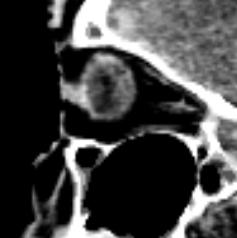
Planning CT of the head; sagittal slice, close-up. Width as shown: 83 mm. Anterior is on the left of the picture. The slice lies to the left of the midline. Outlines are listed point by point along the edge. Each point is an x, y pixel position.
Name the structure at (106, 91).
The left eye.
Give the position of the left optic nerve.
outline (155, 102) (187, 102) (197, 113) (174, 114) (165, 111) (162, 105) (155, 105)
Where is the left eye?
outline (96, 61) (118, 61) (137, 79) (135, 107) (118, 123) (96, 123) (77, 110) (77, 74)